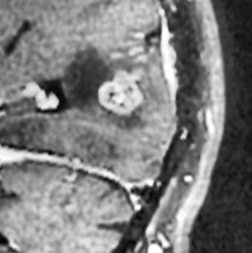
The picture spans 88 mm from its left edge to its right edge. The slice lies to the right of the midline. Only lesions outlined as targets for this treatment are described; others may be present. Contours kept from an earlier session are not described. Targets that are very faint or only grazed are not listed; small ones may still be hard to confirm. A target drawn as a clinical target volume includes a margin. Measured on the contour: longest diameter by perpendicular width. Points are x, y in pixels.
Brain MRI, T1-weighted, sagittal image, close-up. A metastasis in the right parieto-occipital region measures 19 x 17 mm; position: (122, 94).